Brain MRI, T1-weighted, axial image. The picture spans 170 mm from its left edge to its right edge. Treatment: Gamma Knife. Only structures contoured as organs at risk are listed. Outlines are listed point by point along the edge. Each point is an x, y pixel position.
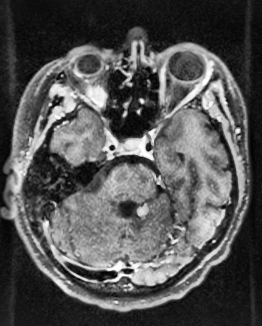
- Position of the left optic nerve: outline 174,87 177,87 178,90 175,93 171,93 172,88.
- Position of the brainstem: outline 122,163 149,167 156,177 157,196 144,203 106,202 100,187 109,173.
- Right eye: outline 87,42 100,47 107,56 103,72 91,80 78,76 70,65 74,50.
- Left eye: outline 178,44 196,47 207,63 201,82 188,90 169,84 161,72 164,55.